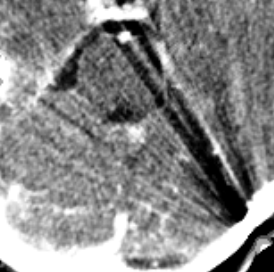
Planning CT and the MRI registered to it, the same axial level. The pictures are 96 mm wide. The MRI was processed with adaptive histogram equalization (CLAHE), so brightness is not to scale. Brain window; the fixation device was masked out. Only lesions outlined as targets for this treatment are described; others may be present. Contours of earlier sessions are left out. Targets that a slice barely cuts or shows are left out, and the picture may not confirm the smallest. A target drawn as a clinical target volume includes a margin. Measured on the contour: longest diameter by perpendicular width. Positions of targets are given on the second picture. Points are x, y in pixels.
Brainstem: (128, 73).
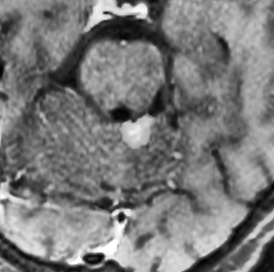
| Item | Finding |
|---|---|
| Target | metastasis in the left cerebellar hemisphere, 12 x 9 mm, (141, 130) |